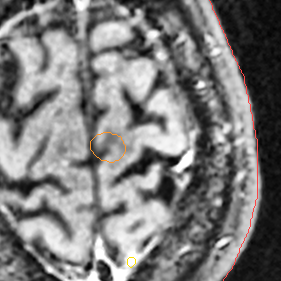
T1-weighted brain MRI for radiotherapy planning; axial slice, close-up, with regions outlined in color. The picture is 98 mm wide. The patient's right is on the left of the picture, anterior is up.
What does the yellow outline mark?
The gross tumor volume (GTV) of a metastasis in the left parietal lobe.
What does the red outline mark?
The external contour of the head.
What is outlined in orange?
The prescription isodose surface of an earlier Gamma Knife session (18 Gy, 50% line).